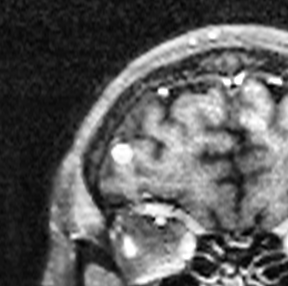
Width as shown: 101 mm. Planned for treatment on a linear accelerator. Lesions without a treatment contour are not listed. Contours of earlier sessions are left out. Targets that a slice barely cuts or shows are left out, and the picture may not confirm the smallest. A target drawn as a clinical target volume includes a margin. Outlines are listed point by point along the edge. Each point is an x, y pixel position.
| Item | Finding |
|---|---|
| Study | T1-weighted brain MRI for radiotherapy planning; coronal slice, close-up |
| Target | metastasis in the right frontal lobe, 8 x 7 mm, outline 120,144 127,145 134,152 132,161 127,165 122,165 116,159 116,148 |